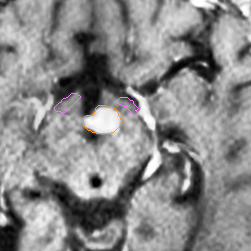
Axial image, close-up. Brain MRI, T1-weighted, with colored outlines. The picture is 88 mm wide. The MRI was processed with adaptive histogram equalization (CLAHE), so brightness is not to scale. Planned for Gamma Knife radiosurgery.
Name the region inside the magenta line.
The optic apparatus.
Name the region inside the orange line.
The gross tumor volume (GTV) of a tumor on the left.